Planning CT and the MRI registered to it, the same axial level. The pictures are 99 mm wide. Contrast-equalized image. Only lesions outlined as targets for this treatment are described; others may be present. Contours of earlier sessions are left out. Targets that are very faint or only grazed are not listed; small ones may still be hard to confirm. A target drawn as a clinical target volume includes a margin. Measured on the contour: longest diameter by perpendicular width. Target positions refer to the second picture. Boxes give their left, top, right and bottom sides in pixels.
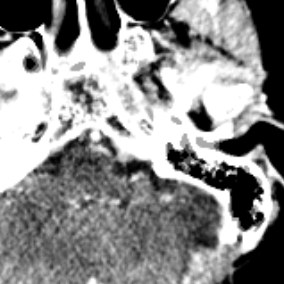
Position of the brainstem: box left=51, top=148, right=126, bottom=205.
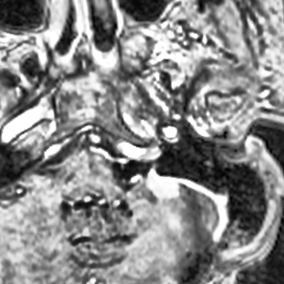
{"target": "metastasis in the left cerebellar hemisphere, 14 x 10 mm, box left=146, top=169, right=180, bottom=199"}